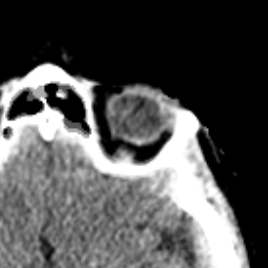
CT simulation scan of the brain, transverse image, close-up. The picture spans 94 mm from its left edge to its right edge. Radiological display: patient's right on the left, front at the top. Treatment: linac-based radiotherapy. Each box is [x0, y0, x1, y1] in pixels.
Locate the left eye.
box [107, 85, 162, 142]